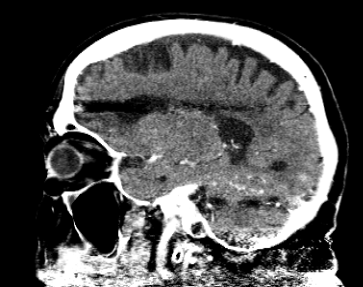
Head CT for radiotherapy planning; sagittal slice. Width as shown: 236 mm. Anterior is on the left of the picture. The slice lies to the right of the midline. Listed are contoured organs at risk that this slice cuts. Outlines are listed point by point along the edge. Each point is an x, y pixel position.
Findings: The right optic nerve is at outline 100,166 105,166 109,167 109,169 108,170 99,170.